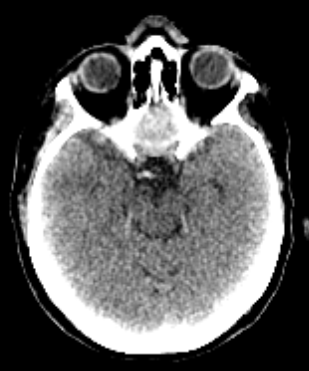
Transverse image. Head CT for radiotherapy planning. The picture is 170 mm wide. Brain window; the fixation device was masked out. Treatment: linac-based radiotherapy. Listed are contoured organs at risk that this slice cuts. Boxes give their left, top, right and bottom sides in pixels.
Brainstem: box left=127, top=191, right=187, bottom=233. Right eye: box left=77, top=49, right=127, bottom=99. The left eye is at box left=191, top=43, right=237, bottom=89. Optic chiasm, in 2 parts: box left=141, top=153, right=151, bottom=161; box left=165, top=151, right=173, bottom=161.